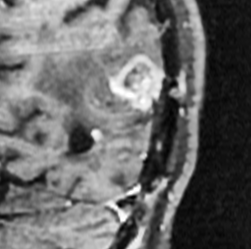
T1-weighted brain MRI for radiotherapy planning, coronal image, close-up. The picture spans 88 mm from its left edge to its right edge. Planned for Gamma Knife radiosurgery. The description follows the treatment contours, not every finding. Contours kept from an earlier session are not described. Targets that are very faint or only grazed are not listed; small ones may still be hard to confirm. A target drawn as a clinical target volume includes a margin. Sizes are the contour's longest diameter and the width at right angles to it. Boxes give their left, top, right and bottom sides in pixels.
Findings: There is a metastasis in the left parietal lobe, 15 x 10 mm, at box left=123, top=94, right=160, bottom=109; box left=126, top=68, right=166, bottom=92.
Impression: Metastasis in the left parietal lobe.